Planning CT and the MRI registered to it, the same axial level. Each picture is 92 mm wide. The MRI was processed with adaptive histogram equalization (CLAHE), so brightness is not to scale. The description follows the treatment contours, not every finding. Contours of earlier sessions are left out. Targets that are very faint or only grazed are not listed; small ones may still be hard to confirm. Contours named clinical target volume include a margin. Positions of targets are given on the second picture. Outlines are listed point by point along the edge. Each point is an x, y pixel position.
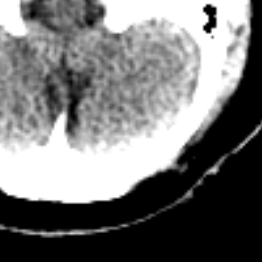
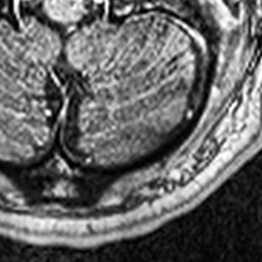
Findings: There is a metastasis in the left cerebellar hemisphere, 7 x 4 mm, at outline (170, 112) (175, 113) (175, 124) (167, 132) (164, 120).